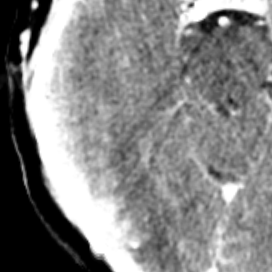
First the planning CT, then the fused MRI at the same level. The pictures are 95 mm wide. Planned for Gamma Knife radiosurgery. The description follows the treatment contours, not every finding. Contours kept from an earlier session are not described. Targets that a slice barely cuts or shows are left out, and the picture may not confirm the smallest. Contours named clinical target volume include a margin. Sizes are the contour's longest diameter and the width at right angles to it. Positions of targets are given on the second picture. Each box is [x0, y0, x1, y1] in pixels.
Brainstem: box [188, 25, 270, 107].
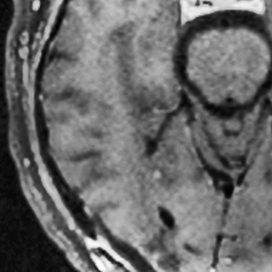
There is a metastasis in the right temporo-occipital region, 4 mm, at box [153, 170, 161, 180].